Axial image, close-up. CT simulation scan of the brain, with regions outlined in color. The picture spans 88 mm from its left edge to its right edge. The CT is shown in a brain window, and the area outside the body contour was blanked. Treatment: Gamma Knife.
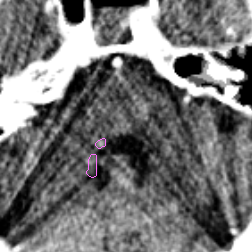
{"magenta": "the gross tumor volume (GTV) of a tumor in the right posterior fossa"}